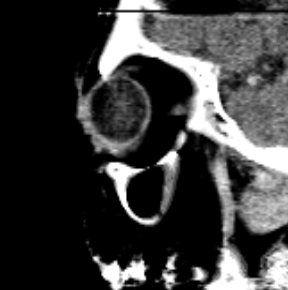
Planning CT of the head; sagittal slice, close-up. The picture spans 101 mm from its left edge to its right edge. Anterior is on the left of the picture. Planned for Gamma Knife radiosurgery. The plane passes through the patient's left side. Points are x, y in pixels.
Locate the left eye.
(116, 111)